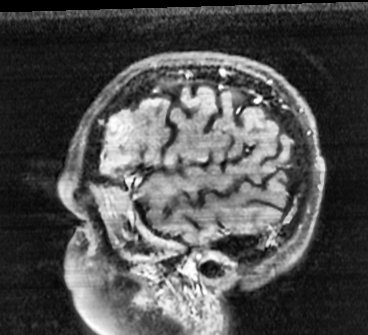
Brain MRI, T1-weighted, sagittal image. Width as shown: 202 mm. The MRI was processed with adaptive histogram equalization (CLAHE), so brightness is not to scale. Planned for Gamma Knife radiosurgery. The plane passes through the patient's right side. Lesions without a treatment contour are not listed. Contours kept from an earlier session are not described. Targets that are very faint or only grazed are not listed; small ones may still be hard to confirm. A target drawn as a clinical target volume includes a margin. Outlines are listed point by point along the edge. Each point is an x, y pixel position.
A metastasis in the right frontal lobe measures 21 x 15 mm; position: outline 125,110 132,117 131,123 137,126 132,131 128,142 113,146 107,138 113,133 108,129 108,124 111,117 117,116.